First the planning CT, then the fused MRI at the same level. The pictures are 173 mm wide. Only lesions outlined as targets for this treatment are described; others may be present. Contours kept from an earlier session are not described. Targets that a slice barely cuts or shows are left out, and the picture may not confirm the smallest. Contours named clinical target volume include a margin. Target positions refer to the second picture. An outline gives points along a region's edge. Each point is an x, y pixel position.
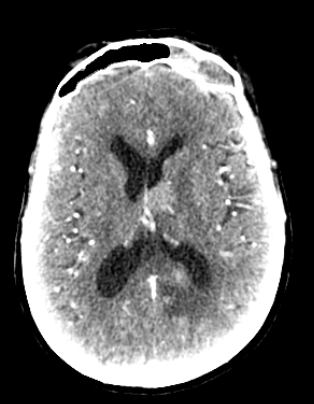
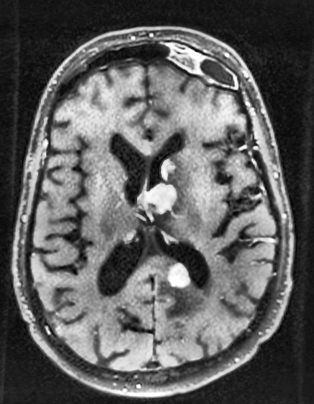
- A tumor in or next to the ventricles measures 22 x 18 mm; position: outline 158,182 170,184 175,191 175,197 172,201 172,212 166,211 160,213 154,204 149,203 147,206 153,214 154,218 152,220 147,216 148,213 144,208 144,195 146,191 150,191.
- There is a tumor in or next to the ventricles, 10 x 6 mm, at outline 166,160 172,161 167,167 168,168 168,167 173,167 173,169 172,169 169,172 167,176 163,178 162,177 162,166 165,163.
- A tumor in or next to the ventricles measures 13 x 12 mm; position: outline 175,265 183,265 188,272 189,282 184,287 173,286 170,284 170,268.